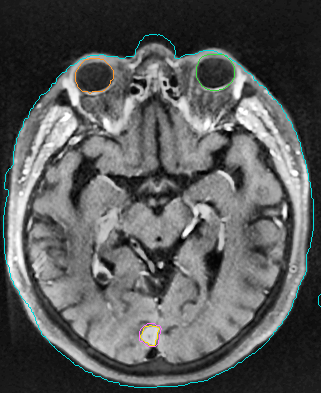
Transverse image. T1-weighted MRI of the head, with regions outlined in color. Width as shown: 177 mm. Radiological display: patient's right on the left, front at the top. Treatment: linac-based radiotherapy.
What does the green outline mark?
The left eye.
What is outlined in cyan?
The external contour of the head.
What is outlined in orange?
The right eye.
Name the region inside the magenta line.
The planning target volume (PTV).
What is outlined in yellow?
The gross tumor volume (GTV) of a metastasis in the right occipital lobe.